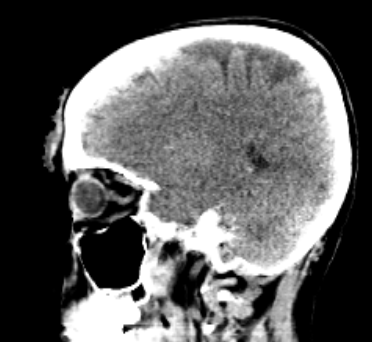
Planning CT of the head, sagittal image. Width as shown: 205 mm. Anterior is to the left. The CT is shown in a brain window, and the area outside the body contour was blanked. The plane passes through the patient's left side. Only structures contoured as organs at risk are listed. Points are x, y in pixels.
- Position of the left eye: (87, 199).